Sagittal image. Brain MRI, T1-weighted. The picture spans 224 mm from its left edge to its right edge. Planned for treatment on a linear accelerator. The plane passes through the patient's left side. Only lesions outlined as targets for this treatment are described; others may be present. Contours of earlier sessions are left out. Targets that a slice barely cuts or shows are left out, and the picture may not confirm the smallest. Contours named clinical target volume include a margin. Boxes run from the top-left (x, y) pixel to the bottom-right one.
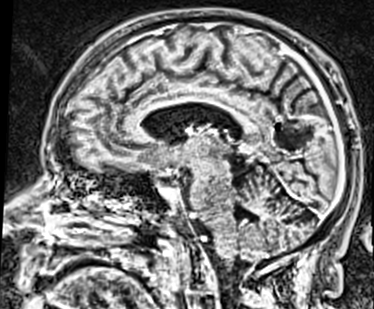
- There is a clinical target volume around a surgical cavity in the left parieto-occipital region, 45 x 40 mm, at box (266, 105) to (339, 158).